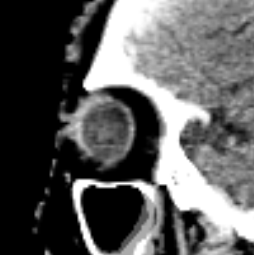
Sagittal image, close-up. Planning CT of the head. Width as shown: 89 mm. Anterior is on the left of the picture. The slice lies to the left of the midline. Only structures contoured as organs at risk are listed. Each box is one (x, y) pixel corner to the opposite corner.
Left eye: box (71, 96) to (136, 162).